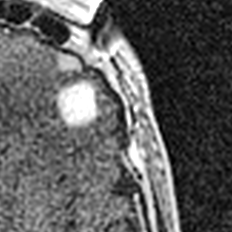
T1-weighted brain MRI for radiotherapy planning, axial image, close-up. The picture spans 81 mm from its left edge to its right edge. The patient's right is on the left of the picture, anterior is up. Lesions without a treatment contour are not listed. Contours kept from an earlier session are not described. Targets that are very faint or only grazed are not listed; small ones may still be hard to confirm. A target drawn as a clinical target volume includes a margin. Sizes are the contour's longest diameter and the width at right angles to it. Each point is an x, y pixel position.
There is a metastasis on the left, 20 x 18 mm, at (76, 104). There is a metastasis on the left, 11 x 7 mm, at (64, 61).